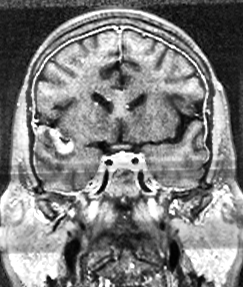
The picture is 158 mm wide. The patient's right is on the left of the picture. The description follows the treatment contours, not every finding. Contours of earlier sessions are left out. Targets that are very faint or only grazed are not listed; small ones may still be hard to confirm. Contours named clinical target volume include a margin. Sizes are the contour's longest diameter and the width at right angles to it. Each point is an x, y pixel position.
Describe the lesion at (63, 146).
There is a metastasis in the right temporal lobe, 29 x 13 mm.
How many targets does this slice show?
Two.
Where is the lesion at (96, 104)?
In the right frontal lobe, a metastasis of 3 mm.
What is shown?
Coronal image. T1-weighted MRI of the head.